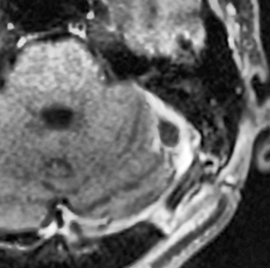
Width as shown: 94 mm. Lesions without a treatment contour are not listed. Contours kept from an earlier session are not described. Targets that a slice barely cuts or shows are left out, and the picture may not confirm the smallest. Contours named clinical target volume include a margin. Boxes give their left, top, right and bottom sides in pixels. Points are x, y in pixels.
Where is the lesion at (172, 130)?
There is a resection cavity in the left cerebellar hemisphere, 36 x 16 mm.
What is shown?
Head MRI for radiotherapy planning; axial slice, close-up.